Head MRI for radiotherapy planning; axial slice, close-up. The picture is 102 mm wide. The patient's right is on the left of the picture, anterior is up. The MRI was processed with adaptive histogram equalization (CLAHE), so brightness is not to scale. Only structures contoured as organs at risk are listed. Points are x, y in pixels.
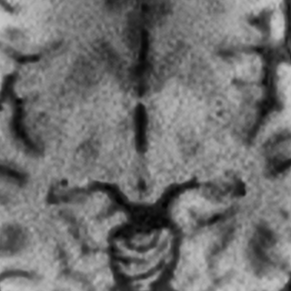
Left optic tract: (185, 126). Brainstem: (143, 169).